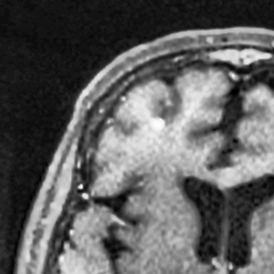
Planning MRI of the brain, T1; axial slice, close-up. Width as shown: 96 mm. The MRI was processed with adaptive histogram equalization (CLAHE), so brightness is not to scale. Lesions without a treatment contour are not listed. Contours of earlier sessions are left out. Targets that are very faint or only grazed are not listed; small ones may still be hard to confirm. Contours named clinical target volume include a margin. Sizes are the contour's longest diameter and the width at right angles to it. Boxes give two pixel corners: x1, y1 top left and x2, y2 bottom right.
- A metastasis in the right frontal lobe measures 4 mm; position: box x1=152 y1=118 x2=164 y2=130.